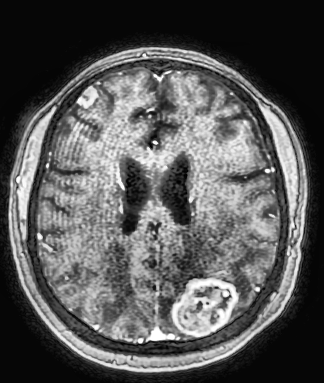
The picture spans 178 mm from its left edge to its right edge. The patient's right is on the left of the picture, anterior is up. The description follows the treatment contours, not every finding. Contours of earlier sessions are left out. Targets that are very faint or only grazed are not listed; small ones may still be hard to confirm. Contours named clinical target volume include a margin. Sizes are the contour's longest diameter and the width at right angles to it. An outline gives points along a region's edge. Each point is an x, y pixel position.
- T1-weighted brain MRI for radiotherapy planning; axial slice.
- A metastasis in the right frontal lobe measures 12 x 10 mm; position: outline 89,85 96,89 97,98 90,106 83,107 77,99.
- There is a metastasis in the left parietal lobe, 39 x 31 mm, at outline 211,278 232,283 239,294 229,319 209,336 181,333 173,321 173,307 185,295 189,282.